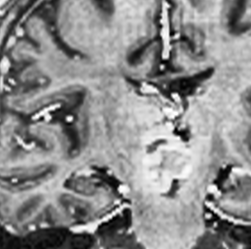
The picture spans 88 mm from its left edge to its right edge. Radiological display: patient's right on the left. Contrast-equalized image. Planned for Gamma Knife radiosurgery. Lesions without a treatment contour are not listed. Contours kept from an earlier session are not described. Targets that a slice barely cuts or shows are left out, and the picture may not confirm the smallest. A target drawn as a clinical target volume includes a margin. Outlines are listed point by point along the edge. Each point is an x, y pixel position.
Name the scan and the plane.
Coronal image, close-up. Planning MRI of the brain, T1.
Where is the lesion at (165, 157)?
A tumor measures 24 x 19 mm.